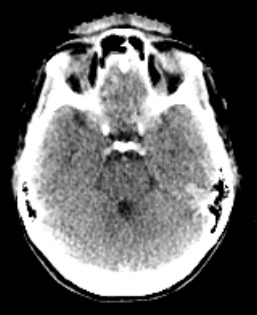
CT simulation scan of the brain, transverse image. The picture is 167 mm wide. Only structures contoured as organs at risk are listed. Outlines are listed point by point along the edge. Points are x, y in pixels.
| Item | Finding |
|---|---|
| Optic chiasm | outline (133, 129) (138, 130) (138, 133) (114, 133) (114, 130) (132, 130) |
| Brainstem | outline (111, 159) (143, 161) (153, 176) (153, 188) (137, 200) (127, 196) (119, 199) (104, 191) (101, 171) |